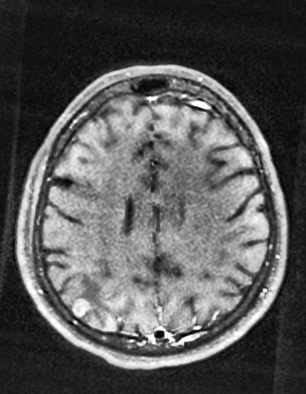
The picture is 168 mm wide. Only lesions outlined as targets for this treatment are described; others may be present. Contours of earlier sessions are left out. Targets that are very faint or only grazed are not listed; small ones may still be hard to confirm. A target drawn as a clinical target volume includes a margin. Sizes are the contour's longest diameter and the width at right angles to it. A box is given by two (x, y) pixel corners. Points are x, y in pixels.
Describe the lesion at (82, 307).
A metastasis in the right parietal lobe measures 13 x 10 mm.
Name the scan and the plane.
T1-weighted brain MRI for radiotherapy planning; axial slice.